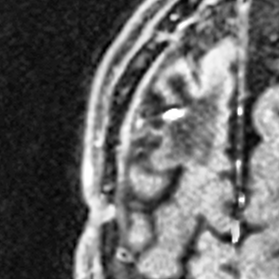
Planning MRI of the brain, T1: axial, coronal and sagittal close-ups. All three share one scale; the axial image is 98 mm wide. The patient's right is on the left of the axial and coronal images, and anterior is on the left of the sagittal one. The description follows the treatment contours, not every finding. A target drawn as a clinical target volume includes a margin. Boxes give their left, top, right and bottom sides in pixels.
Axial: 7 mm across and 5 mm from front to back, box left=163, top=110, right=184, bottom=124.
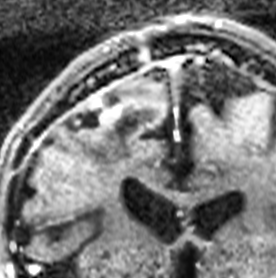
Coronal: 11 mm wide and 8 mm high, box left=91, top=96, right=123, bottom=119.
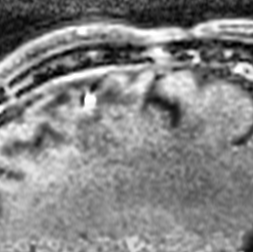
Sagittal: 4 mm from front to back and 6 mm high.
Findings: The metastasis in the right frontal lobe measures 11 mm from side to side, 6 mm from front to back and 9 mm in height, with a volume of 0.12 mL.